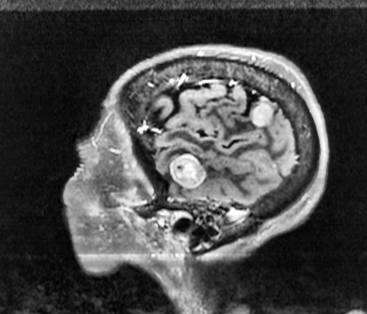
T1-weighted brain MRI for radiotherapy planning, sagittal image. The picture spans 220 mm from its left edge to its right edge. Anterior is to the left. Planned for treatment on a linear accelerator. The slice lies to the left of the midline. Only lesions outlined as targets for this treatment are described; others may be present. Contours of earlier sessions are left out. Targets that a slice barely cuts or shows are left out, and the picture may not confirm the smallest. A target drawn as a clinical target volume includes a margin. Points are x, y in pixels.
A metastasis in the left temporal lobe, 23 x 20 mm: (187, 170). A metastasis in the left parietal lobe, 16 x 14 mm: (261, 115).